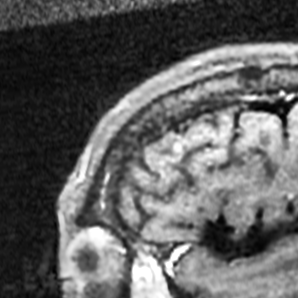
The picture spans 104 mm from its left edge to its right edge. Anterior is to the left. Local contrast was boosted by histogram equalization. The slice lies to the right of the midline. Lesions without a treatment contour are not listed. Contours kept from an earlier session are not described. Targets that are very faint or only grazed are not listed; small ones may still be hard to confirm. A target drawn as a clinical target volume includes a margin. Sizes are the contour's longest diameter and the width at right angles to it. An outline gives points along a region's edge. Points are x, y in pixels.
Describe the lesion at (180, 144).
There is a metastasis in the right frontal lobe, 4 mm.
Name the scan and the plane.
Sagittal image, close-up. Planning MRI of the brain, T1.